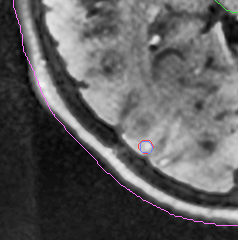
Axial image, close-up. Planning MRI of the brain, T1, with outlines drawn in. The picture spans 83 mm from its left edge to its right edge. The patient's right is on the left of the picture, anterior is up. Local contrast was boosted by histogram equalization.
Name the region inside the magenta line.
The external contour of the head.
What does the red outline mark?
The prescription isodose surface of an earlier Gamma Knife session (18 Gy, 73% line).
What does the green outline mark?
The brainstem.
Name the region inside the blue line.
The contour of a metastasis in the right occipital lobe, treated in an earlier session.